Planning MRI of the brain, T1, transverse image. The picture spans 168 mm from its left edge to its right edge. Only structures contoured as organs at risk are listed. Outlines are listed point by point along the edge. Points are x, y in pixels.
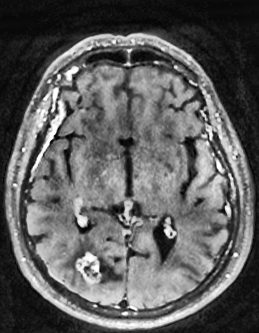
- Right optic tract: outline (105, 168) (108, 168) (108, 170) (106, 172) (105, 172) (99, 179) (98, 185) (97, 186) (97, 192) (94, 191) (92, 188) (95, 181) (96, 175) (99, 171).
- Brainstem, in 2 parts: outline (114, 169) (127, 183) (127, 191) (125, 194) (127, 198) (119, 203) (116, 203) (119, 198) (117, 196) (113, 196) (106, 202) (101, 201) (98, 198) (99, 194) (97, 191) (97, 185) (100, 176); outline (145, 175) (152, 180) (154, 189) (157, 193) (156, 196) (148, 189) (146, 191) (139, 186) (137, 188) (132, 188) (132, 184) (137, 180) (137, 177).